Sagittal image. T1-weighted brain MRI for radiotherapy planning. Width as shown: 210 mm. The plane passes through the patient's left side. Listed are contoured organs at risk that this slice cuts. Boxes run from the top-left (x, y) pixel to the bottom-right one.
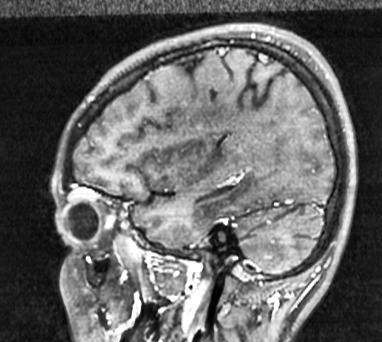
- Left eye: box (57, 203) to (101, 245).